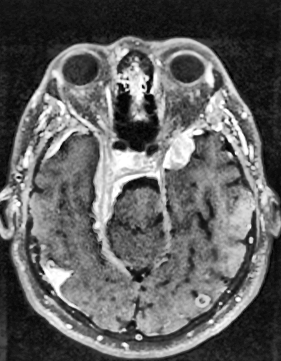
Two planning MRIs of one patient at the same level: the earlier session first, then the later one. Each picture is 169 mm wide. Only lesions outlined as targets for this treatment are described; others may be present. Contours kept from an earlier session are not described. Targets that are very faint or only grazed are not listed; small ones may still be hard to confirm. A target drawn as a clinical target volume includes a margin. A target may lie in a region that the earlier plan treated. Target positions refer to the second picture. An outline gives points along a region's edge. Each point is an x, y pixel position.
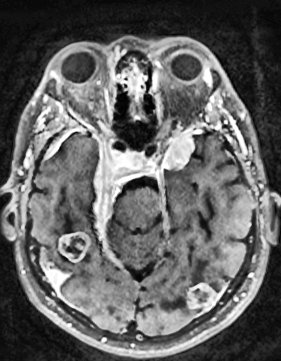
Findings: New target on the later scan: a metastasis in the right temporal lobe, 20 x 18 mm, position outline 75,232 85,233 91,241 83,259 72,263 59,252 58,241 62,236. The earlier plan had no target at this site. The site on the left was outlined in both sessions: 0.28 mL earlier, 2.8 mL on the later scan, where it measures 21 x 17 mm, position outline 199,284 208,285 220,295 213,308 202,313 190,309 186,304 188,291.